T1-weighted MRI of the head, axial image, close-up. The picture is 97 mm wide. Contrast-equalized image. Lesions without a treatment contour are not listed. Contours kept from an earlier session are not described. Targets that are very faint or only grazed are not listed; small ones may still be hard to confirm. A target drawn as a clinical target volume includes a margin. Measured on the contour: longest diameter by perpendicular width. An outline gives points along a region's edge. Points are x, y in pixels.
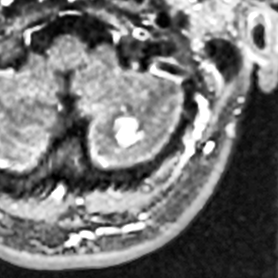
Findings: A metastasis in the left cerebellar hemisphere, 10 mm: outline 121,118 134,118 141,125 136,133 143,136 129,146 124,146 118,137 118,121.
Impression: Metastasis in the left cerebellar hemisphere.